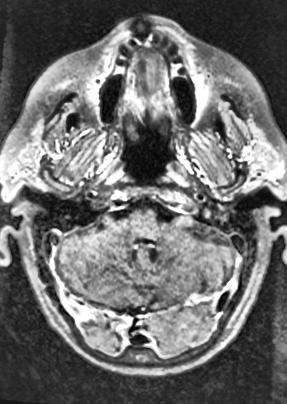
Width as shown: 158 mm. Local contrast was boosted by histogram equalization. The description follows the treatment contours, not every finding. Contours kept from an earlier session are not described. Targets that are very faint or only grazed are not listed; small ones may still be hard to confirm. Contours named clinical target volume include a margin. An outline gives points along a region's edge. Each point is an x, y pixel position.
Axial image. Planning MRI of the brain, T1. A metastasis in the left occipital lobe measures 3 mm; position: outline (183, 323) (186, 324) (185, 329) (182, 328). Brainstem: outline (134, 207) (158, 211) (160, 224) (165, 230) (163, 240) (158, 242) (146, 238) (139, 238) (133, 243) (122, 242) (122, 231) (126, 225) (125, 216).